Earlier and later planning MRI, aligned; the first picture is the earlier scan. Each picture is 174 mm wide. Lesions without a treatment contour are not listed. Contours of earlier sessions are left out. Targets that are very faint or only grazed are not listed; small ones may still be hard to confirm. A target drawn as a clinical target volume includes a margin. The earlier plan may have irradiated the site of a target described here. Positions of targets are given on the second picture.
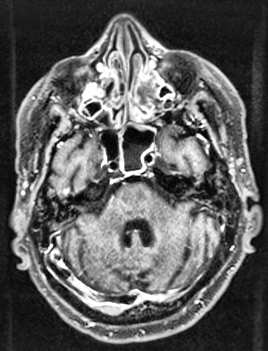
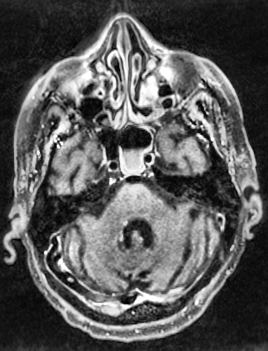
New target on the later scan: a tumor in the right posterior fossa, 7 x 4 mm. The earlier plan had no target at this site.